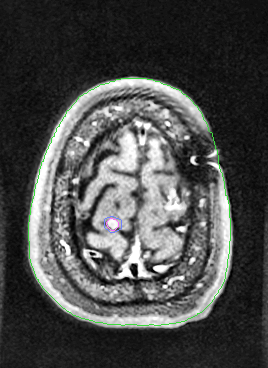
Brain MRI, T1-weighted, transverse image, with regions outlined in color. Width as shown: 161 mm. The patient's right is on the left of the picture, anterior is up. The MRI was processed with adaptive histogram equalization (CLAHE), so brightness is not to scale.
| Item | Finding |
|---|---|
| Magenta | the gross tumor volume (GTV) of a metastasis in the right superior frontal lobe |
| Blue | the combined planning target volume of several targets |
| Green | the external contour of the head |